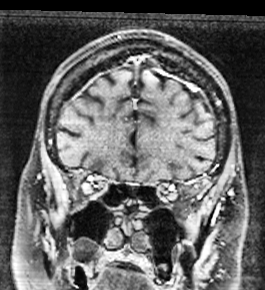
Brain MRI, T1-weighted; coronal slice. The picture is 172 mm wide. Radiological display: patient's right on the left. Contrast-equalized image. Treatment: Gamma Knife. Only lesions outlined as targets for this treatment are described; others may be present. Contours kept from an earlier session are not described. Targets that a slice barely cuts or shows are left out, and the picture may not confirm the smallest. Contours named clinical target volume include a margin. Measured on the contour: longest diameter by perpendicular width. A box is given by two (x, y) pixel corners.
A metastasis in the left superior frontal lobe measures 9 x 7 mm; position: box (147, 74)-(160, 84).